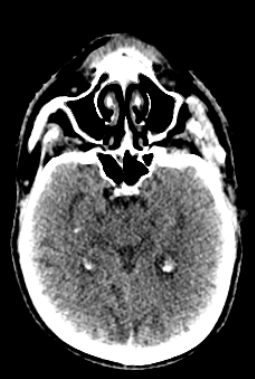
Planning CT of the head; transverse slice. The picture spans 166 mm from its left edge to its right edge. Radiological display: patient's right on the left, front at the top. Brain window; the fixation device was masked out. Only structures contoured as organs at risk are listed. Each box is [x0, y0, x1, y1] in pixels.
- Brainstem: box [97, 202, 152, 246].